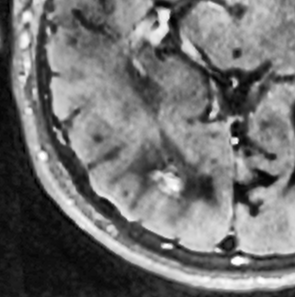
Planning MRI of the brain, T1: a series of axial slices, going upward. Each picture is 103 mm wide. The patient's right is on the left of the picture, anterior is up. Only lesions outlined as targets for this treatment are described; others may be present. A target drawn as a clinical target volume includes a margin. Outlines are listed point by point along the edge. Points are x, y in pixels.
Axial: 10 mm across and 7 mm from front to back, outline 157,171 171,173 180,190 163,191 155,187 151,181 151,174.
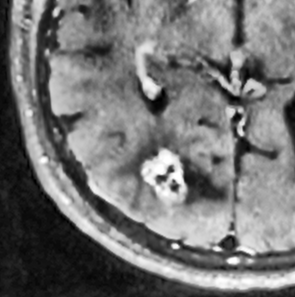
Axial: 15 mm across and 18 mm from front to back, outline 164,151 180,162 185,194 178,202 164,201 142,177 143,165 154,162.
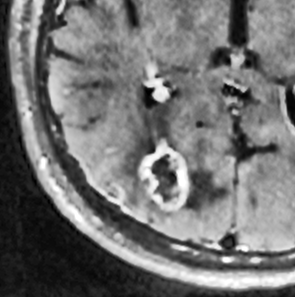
Axial: 17 mm across and 23 mm from front to back, outline 163,144 180,155 185,167 187,198 177,209 159,205 139,176 142,159.
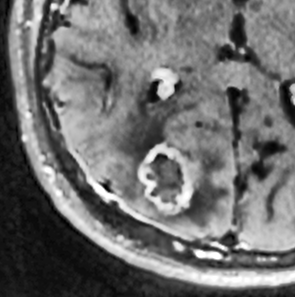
Axial: 18 mm across and 24 mm from front to back, outline 155,146 167,146 180,153 184,175 191,186 187,205 174,214 162,210 139,180 142,161.
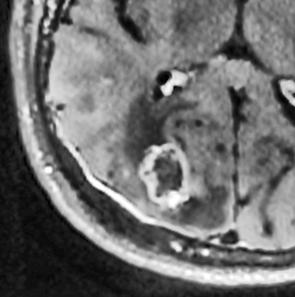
Axial: 18 mm across and 23 mm from front to back, outline 166,144 172,144 185,157 187,180 191,186 189,197 176,210 153,201 139,176 148,153.
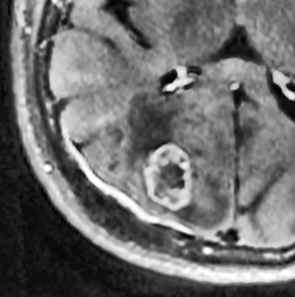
Axial: 16 mm across and 23 mm from front to back.
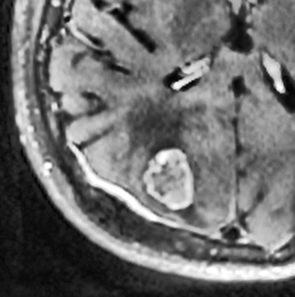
Axial: 17 mm across and 21 mm from front to back.
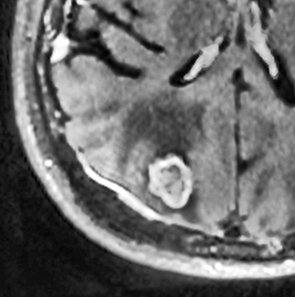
Axial: 15 mm across and 18 mm from front to back.
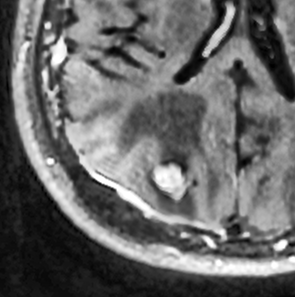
Axial: 10 mm across and 10 mm from front to back.
Target: a metastasis in the right parieto-occipital region, 19 x 24 x 26 mm (transverse, anteroposterior, craniocaudal), 5.7 mL.